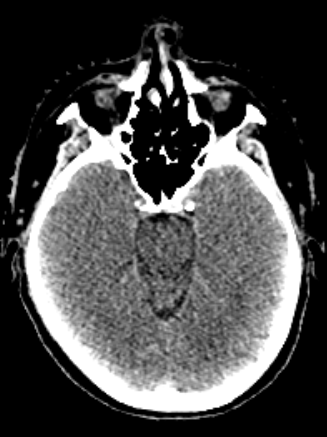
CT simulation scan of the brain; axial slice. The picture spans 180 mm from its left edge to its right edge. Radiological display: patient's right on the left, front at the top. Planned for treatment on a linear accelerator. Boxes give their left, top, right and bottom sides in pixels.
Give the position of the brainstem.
box left=139, top=218, right=193, bottom=275